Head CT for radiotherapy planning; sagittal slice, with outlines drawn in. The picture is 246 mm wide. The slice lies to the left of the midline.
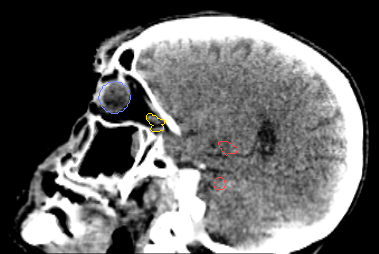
- Blue: the left eye.
- Yellow: the left optic nerve.
- Red: the brainstem.